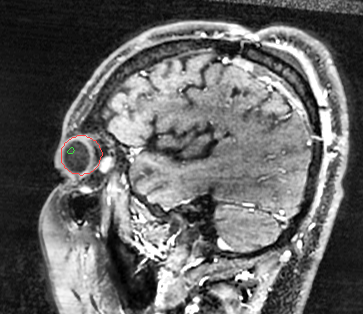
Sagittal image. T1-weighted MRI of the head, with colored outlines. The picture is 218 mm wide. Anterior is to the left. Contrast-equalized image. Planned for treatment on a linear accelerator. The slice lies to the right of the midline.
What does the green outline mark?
The right lens.
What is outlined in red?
The right eye.